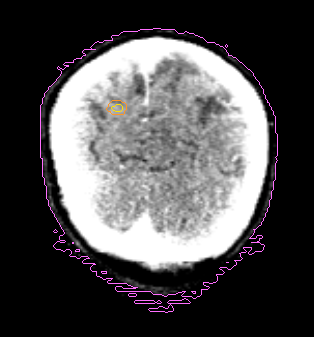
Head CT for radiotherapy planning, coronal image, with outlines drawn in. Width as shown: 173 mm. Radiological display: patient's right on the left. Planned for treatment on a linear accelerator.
{"yellow": "the gross tumor volume (GTV) of a metastasis in the right parietal lobe", "orange": "the combined planning target volume of several targets", "magenta": "the external contour of the head"}